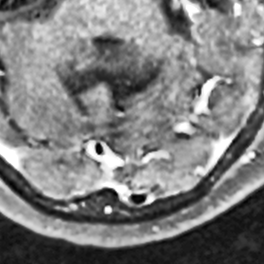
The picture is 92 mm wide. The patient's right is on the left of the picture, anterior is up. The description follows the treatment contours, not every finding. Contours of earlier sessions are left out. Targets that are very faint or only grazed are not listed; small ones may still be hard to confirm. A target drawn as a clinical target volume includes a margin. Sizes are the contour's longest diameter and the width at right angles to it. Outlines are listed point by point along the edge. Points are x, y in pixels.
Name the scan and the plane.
Planning MRI of the brain, T1; axial slice, close-up.
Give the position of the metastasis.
A metastasis along the left side of the tentorium, 6 x 5 mm: outline (137, 146) (144, 146) (144, 158) (135, 162) (132, 159) (132, 151).